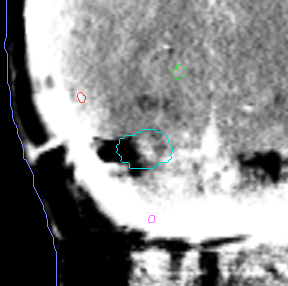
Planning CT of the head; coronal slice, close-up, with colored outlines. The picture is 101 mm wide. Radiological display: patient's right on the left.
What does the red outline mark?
The gross tumor volume (GTV) of a metastasis in the right temporo-occipital region.
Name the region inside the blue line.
The external contour of the head.
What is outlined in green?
The gross tumor volume (GTV) of a metastasis in the right parieto-occipital region.
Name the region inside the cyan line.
The target contour of a resection cavity on the right.
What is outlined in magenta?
The gross tumor volume (GTV) of a metastasis in the right cerebellar hemisphere.